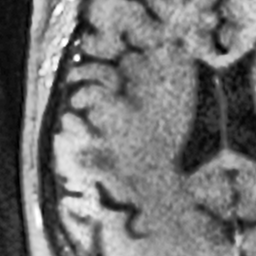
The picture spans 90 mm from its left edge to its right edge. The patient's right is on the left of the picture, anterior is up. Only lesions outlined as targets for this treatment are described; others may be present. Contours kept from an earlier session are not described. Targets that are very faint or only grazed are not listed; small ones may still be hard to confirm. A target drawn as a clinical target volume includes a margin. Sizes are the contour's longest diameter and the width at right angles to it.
Transverse image, close-up. Planning MRI of the brain, T1. In the right parietal lobe, a metastasis of 5 mm.